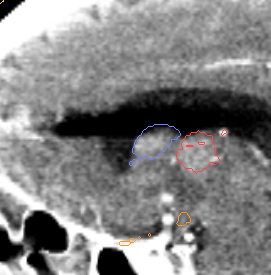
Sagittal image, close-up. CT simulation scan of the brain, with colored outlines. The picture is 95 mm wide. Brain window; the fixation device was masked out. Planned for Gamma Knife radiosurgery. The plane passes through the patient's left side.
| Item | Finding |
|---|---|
| Blue | the gross tumor volume (GTV) of a tumor in or next to the ventricles |
| Red | the gross tumor volume (GTV) of a tumor in or next to the ventricles |
| Yellow | the external contour of the head |
| Orange | the optic apparatus |